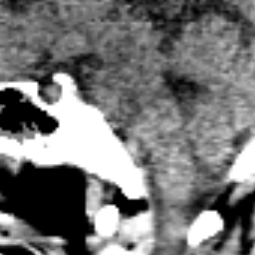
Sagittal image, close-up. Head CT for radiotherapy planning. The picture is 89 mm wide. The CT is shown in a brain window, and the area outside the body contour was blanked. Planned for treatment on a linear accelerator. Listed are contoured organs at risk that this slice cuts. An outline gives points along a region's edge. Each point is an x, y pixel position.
{"optic chiasm": "outline 52,50 60,50 64,56 60,57 49,68 45,68 43,76 33,79 32,77 44,66 44,60 49,58 50,51", "brainstem": "outline 130,13 161,32 155,66 185,130 185,172 176,177 155,176 145,141 111,128 89,87 95,60 77,37"}